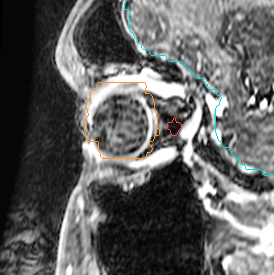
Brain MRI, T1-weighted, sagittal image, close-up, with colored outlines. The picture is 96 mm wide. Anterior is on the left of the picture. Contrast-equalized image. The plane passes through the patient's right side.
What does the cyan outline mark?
The brain.
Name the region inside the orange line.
The right eye.
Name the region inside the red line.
The right optic nerve.